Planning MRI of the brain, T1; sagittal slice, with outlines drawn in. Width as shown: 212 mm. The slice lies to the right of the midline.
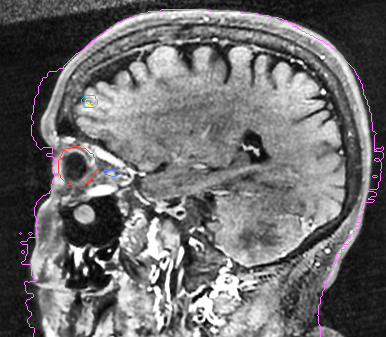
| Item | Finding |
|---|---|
| Yellow | the gross tumor volume (GTV) of a metastasis in the right anterior frontal lobe |
| Cyan | the planning target volume (PTV) |
| Blue | the right optic nerve |
| Magenta | the external contour of the head |
| Red | the right eye |